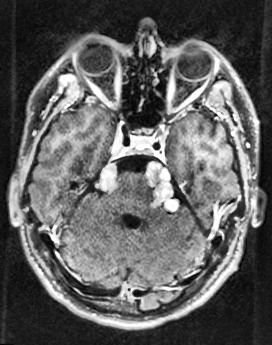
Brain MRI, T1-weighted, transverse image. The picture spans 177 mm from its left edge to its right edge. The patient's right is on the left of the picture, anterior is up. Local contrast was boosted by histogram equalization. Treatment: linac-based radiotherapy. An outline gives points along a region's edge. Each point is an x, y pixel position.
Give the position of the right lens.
outline (94, 41) (99, 43) (98, 50) (94, 52) (83, 52) (83, 44) (92, 43)
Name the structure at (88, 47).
The right lens.
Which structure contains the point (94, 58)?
The right eye.
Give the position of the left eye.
outline (188, 42) (203, 43) (212, 52) (213, 71) (203, 81) (184, 81) (172, 66) (178, 49)